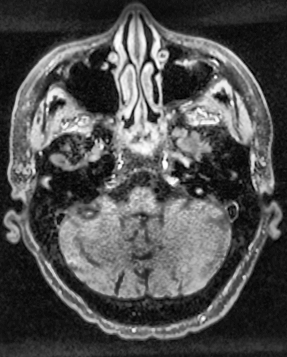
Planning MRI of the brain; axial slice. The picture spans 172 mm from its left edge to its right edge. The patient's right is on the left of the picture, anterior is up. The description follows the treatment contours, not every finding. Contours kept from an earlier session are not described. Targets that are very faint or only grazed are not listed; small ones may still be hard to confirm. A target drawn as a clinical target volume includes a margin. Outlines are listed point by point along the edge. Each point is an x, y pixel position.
- A metastasis in the left cerebellar hemisphere, 4 mm: outline (184, 267) (188, 268) (188, 270) (183, 272) (182, 271).